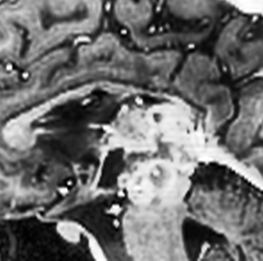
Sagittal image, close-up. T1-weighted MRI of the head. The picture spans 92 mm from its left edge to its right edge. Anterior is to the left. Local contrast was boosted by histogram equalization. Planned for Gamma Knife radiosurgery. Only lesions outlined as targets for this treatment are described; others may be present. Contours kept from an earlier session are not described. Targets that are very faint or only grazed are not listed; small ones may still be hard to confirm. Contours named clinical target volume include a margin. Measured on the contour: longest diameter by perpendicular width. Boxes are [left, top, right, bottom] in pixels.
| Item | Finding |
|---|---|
| Target | tumor, 44 x 28 mm, box [91, 105, 196, 205] |